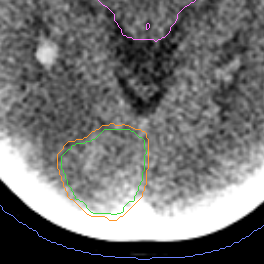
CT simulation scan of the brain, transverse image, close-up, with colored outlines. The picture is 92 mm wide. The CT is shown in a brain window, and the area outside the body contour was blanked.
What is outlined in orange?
The combined planning target volume of several targets.
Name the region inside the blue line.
The external contour of the head.
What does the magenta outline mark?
The brainstem.
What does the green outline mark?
The gross tumor volume (GTV) of a metastasis in the right parieto-occipital region.